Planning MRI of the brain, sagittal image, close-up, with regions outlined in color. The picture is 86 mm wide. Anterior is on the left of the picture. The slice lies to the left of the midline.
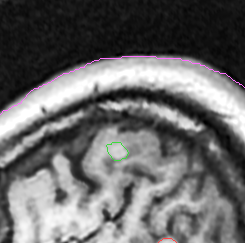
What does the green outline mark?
The gross tumor volume (GTV) of a metastasis in the left supramarginal gyrus.
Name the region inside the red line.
The gross tumor volume (GTV) of a metastasis in the left posterior temporal lobe.
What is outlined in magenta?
The external contour of the head.